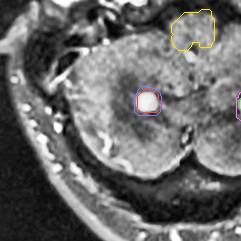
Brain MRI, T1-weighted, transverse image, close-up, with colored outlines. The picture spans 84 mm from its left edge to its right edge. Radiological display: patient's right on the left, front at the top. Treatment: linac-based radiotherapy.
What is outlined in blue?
The planning target volume (PTV).
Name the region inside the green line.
The gross tumor volume (GTV) of a metastasis in the left cerebellar hemisphere.
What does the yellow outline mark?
The brainstem.
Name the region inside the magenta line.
The planning target volume (PTV).
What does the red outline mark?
The gross tumor volume (GTV) of a metastasis in the right cerebellar hemisphere.